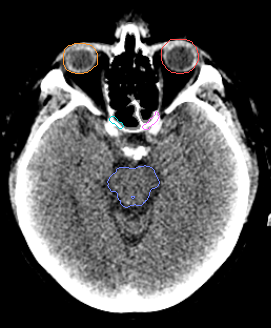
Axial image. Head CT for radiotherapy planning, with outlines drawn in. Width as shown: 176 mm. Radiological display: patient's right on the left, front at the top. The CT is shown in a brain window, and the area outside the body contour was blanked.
{"cyan": "the right optic nerve", "blue": "the brainstem", "red": "the left eye", "orange": "the right eye", "magenta": "the left optic nerve"}